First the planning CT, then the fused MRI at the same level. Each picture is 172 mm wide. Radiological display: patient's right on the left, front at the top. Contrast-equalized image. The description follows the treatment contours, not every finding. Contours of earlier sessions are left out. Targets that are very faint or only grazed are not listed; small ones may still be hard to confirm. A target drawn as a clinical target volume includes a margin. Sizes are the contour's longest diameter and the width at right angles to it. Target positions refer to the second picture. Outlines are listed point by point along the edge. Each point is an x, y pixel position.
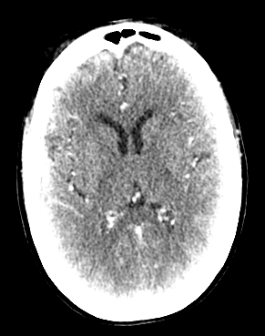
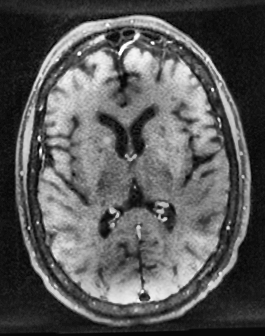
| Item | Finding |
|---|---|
| Target | metastasis in the right deep gray matter region, 4 mm, outline 108,137 110,139 109,143 104,142 104,139 |